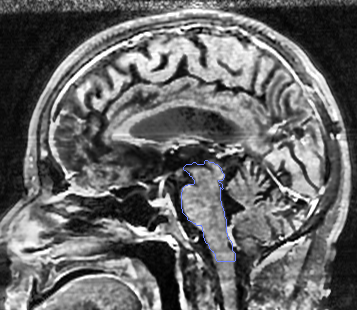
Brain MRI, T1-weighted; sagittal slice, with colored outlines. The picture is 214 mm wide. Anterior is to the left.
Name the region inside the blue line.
The brainstem.